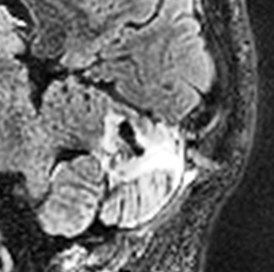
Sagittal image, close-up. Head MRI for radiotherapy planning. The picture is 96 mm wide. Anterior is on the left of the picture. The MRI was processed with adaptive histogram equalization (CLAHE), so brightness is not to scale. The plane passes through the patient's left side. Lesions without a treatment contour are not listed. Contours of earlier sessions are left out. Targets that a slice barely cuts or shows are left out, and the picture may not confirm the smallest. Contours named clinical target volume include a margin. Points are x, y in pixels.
Findings: A surgical cavity in the left posterior fossa, 33 x 25 mm: (127, 156).
Impression: Surgical cavity in the left posterior fossa.